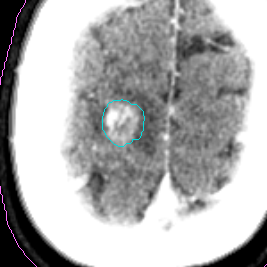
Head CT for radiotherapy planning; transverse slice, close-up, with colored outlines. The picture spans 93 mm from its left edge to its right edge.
{"cyan": "the gross tumor volume (GTV) of a metastasis in the right frontal lobe", "magenta": "the external contour of the head"}